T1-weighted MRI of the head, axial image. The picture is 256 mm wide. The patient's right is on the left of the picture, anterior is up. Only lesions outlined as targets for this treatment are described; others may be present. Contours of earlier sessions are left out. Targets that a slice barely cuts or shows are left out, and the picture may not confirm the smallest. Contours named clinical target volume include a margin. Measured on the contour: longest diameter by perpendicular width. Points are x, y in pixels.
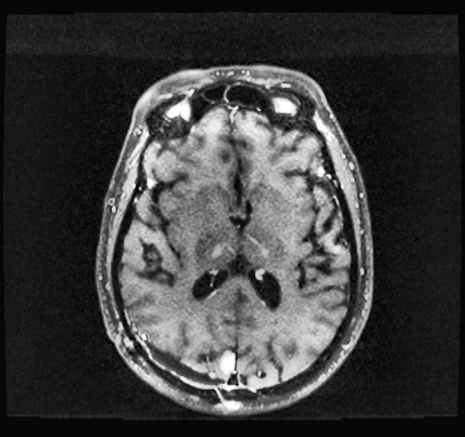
A metastasis in the right deep gray matter region, 8 x 5 mm: (218, 249). A metastasis in the right parieto-occipital region, 14 x 9 mm: (227, 365). A metastasis in the left deep gray matter region measures 4 mm; position: (264, 250). There is a metastasis in the left temporoparietal region, 4 mm, at (337, 249).